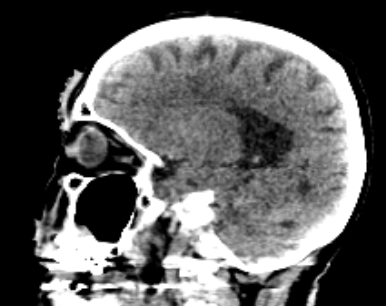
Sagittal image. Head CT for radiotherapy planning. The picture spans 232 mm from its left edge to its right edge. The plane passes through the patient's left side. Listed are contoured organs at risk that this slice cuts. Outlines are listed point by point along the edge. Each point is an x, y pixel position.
Position of the left optic nerve: outline (115, 156) (132, 156) (137, 167) (120, 165). The left eye is at outline (83, 129) (100, 131) (107, 140) (109, 152) (99, 166) (78, 166) (70, 157) (70, 140).